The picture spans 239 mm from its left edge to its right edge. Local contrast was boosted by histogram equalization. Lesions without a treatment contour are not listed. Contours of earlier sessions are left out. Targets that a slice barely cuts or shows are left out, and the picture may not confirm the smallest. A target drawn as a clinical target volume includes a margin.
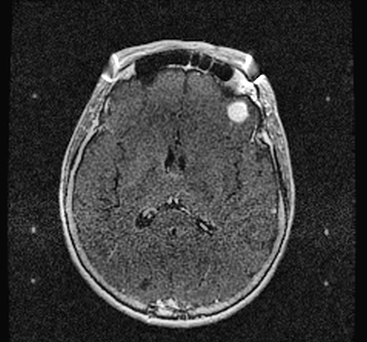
- Planning MRI of the brain, T1; transverse slice.
- A metastasis of 17 mm lies on the left.